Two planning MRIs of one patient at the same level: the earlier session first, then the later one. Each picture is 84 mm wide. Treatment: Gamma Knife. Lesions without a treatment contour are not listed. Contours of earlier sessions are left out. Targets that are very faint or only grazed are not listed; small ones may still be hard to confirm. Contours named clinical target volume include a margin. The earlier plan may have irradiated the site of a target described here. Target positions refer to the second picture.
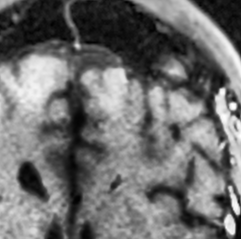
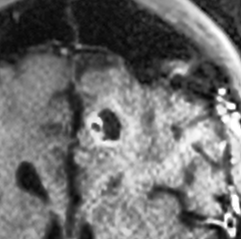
{"target 1": "new metastasis in the left frontal lobe, 16 x 13 mm, not a target earlier"}